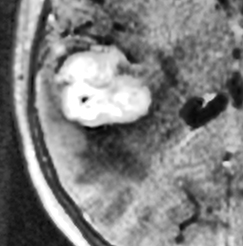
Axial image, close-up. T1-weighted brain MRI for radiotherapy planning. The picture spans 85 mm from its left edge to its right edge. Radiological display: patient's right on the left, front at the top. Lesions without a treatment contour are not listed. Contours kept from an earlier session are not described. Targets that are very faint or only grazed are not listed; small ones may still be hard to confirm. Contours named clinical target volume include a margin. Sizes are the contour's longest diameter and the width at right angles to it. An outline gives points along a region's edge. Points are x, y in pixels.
{"target": "metastasis on the right, 35 x 30 mm, outline 90,48 120,51 152,92 152,109 138,123 89,129 68,119 65,85 57,79 72,54"}